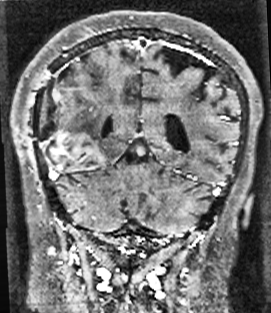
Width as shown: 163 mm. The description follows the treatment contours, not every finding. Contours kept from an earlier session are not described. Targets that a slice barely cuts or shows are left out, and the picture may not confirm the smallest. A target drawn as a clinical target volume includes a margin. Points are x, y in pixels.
Findings: T1-weighted brain MRI for radiotherapy planning, coronal image. A resection cavity in the right temporal region, 52 x 32 mm: (67, 150); (50, 171).
Impression: Surgical cavity in the right temporal region.